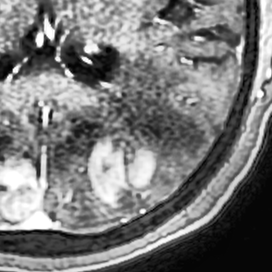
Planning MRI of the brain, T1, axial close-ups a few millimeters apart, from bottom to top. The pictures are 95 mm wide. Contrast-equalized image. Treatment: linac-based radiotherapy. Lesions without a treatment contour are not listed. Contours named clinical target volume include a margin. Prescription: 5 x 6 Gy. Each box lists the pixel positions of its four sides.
Axial: 23 mm across and 21 mm from front to back, box left=91, top=142, right=156, bottom=203.
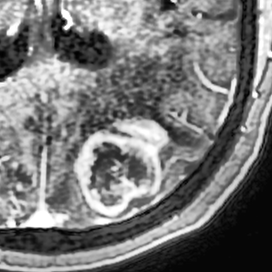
Axial: 31 mm across and 33 mm from front to back, box left=78, top=120, right=168, bottom=214.
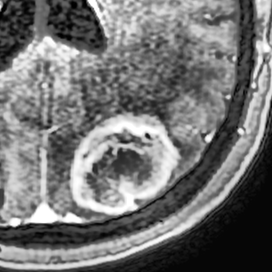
Axial: 37 mm across and 34 mm from front to back.
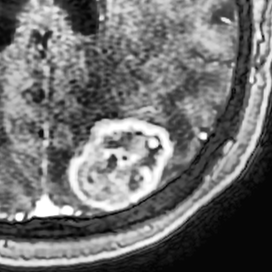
Axial: 36 mm across and 32 mm from front to back, box left=70, top=119, right=173, bottom=211.
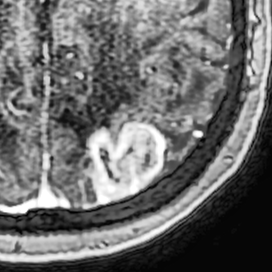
Axial: 29 mm across and 28 mm from front to back.
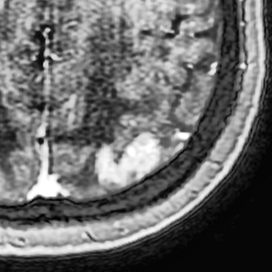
Axial: 21 mm across and 16 mm from front to back, box left=97, top=136, right=158, bottom=183.
- Target: a metastasis in the left parietal lobe, 38 x 35 x 38 mm (transverse, anteroposterior, craniocaudal), 21.3 mL.